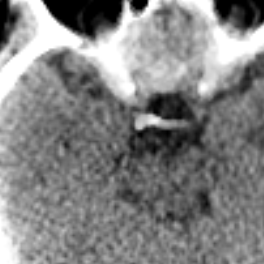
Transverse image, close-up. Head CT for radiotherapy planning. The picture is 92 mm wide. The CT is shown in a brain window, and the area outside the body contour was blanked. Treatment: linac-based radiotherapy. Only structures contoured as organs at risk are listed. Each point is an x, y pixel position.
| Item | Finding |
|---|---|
| Brainstem | (162, 185) |
| Optic chiasm | (153, 99) |